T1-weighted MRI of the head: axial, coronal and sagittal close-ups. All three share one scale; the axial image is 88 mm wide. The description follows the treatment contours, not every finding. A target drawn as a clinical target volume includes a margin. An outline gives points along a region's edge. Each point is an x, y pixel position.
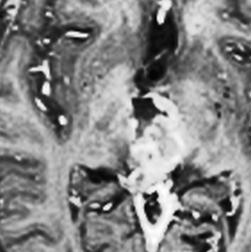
Axial: 22 mm across and 34 mm from front to back.
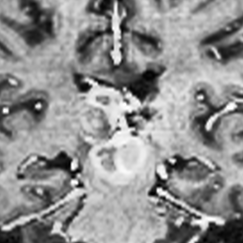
Coronal: 24 mm wide and 34 mm high, outline 98,87 112,87 121,94 116,103 128,122 151,122 148,138 141,141 148,158 126,185 118,185 112,176 103,176 94,167 82,128 83,101.
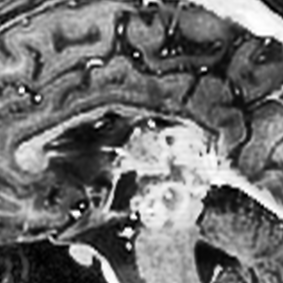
Sagittal: 37 mm from front to back and 35 mm high, outline 167,127 192,127 201,133 200,149 207,151 209,167 205,187 190,195 194,202 181,216 170,216 156,228 143,228 145,223 137,216 107,216 103,209 115,166 155,162 160,155 158,138.
Findings: Target: a tumor, 26 x 38 x 35 mm (transverse, anteroposterior, craniocaudal), 10.8 mL. The target touches the contour of the brainstem.